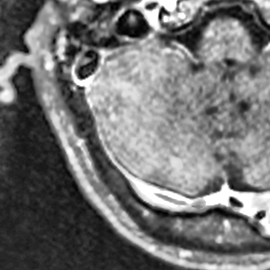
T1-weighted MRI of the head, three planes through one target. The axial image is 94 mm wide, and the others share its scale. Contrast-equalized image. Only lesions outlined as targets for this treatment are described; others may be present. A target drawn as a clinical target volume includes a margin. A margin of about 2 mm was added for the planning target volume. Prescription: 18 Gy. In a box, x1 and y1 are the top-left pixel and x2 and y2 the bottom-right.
Axial: 3 mm across and 5 mm from front to back.
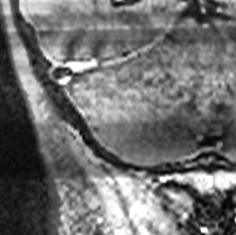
Coronal: 3 mm wide and 3 mm high, box x1=88 y1=99 x2=97 y2=108.
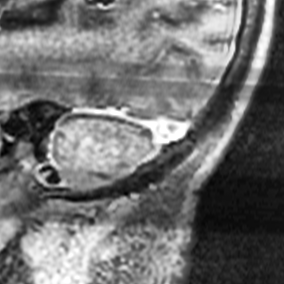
Sagittal: 5 mm from front to back and 3 mm high, box x1=107 y1=148 x2=120 y2=157.
{"target": "metastasis in the right cerebellar hemisphere, 3 x 5 x 3 mm, 0.03 mL"}